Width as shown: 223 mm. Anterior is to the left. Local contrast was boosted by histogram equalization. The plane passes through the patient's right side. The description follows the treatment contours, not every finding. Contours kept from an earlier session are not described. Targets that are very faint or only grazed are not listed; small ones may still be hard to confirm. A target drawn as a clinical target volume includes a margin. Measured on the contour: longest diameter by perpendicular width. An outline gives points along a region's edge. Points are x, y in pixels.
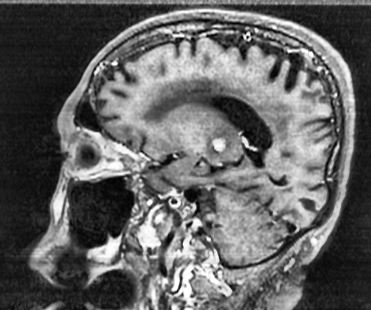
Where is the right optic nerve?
outline 122,158 132,158 133,159 133,163 130,164 130,168 123,168 122,166 117,166 120,163 118,160
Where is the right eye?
outline 81,139 94,139 103,149 100,165 92,170 82,170 74,163 73,148
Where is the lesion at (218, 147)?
A metastasis of 9 x 8 mm lies in the right internal capsule.
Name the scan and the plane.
T1-weighted brain MRI for radiotherapy planning; sagittal slice.